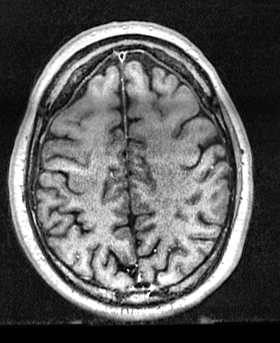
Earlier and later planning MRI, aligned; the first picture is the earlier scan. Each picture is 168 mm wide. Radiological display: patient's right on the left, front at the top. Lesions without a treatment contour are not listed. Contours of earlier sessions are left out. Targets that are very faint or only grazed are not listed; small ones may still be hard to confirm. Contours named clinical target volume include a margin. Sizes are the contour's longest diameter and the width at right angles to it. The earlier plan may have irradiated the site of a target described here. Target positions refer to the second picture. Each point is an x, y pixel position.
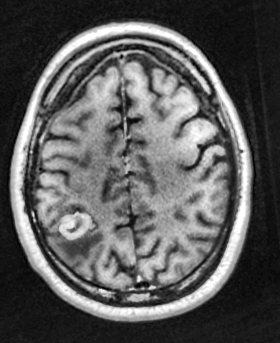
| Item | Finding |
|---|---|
| Target 1 | new metastasis in the right posterior parietal lobe, 21 x 16 mm, position (73, 226), not a target earlier |